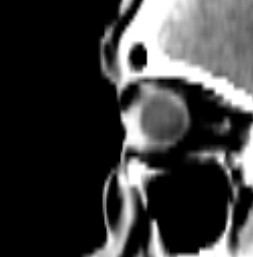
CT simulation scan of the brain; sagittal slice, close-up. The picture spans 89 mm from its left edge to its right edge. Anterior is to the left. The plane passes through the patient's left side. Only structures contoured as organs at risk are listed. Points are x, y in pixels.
Findings: The left eye is at (151, 124).